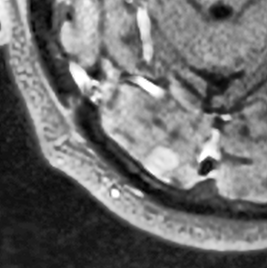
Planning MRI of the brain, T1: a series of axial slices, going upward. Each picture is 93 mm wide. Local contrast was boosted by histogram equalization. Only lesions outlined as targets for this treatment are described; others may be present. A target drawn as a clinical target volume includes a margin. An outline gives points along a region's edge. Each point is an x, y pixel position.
Axial: 14 mm across and 14 mm from front to back, outline 161,146 174,151 180,159 178,167 168,174 175,181 173,185 161,182 142,168 143,156 153,154.
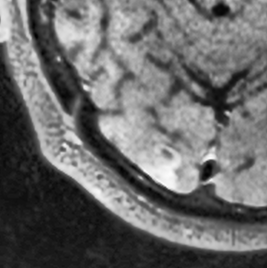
Axial: 14 mm across and 16 mm from front to back, outline 161,144 171,146 182,159 182,167 177,172 176,191 162,187 141,171 141,155.
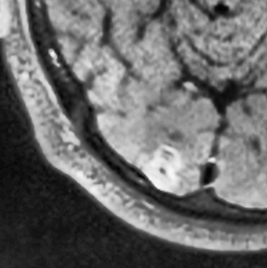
Axial: 15 mm across and 17 mm from front to back, outline 162,146 184,154 182,188 176,194 159,191 142,172 144,163.
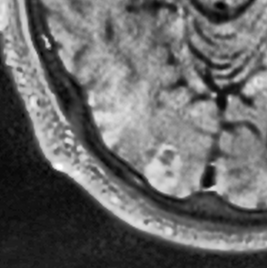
Axial: 13 mm across and 18 mm from front to back, outline 165,142 174,146 184,159 173,192 169,194 158,192 148,175 158,147.
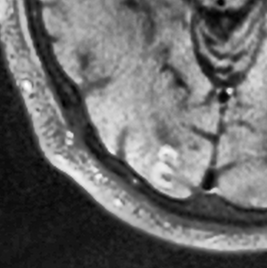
Axial: 9 mm across and 14 mm from front to back.
{"target": "metastasis in the right occipital lobe, 16 x 18 x 16 mm, 2.0 mL"}